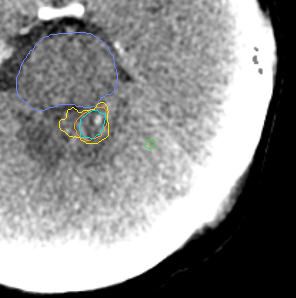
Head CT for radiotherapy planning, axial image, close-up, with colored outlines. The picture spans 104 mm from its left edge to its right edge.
- Green: the gross tumor volume (GTV) of a metastasis on the left.
- Orange: the prescription isodose surface of an earlier Gamma Knife session (17 Gy, 50% line).
- Yellow: the gross tumor volume (GTV) of a metastasis in the left cerebellar hemisphere.
- Cyan: the contour of a metastasis in the left cerebellar hemisphere, treated in an earlier session.
- Blue: the brainstem.